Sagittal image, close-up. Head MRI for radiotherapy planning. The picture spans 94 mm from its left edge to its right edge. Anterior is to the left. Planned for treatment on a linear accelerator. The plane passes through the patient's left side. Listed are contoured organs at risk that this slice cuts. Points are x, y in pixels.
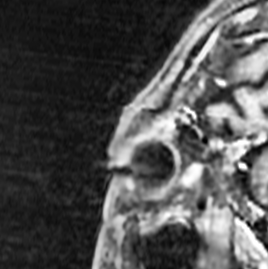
- The left eye is at (146, 158).